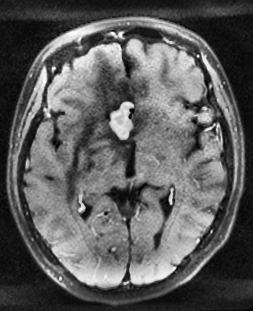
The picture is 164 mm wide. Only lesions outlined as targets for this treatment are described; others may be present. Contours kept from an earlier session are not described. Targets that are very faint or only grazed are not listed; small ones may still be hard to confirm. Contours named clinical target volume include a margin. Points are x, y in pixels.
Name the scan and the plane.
Axial image. Brain MRI, T1-weighted.
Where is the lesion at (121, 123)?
In or next to the ventricles, a metastasis of 25 x 15 mm.